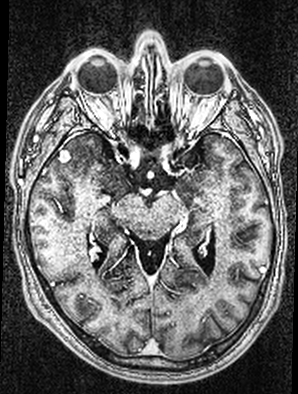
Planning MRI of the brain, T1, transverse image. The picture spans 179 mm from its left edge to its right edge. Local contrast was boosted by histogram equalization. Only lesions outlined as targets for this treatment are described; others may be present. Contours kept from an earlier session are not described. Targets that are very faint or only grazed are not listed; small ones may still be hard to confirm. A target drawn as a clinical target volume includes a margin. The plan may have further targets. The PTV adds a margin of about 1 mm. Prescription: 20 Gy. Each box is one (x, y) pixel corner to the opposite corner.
There is a metastasis in the right temporal lobe, 10 mm, at box (58, 147) to (74, 161).
{"targets": "1", "target": "metastasis in the right temporal lobe, 10 x 8 x 10 mm, 0.31 mL"}